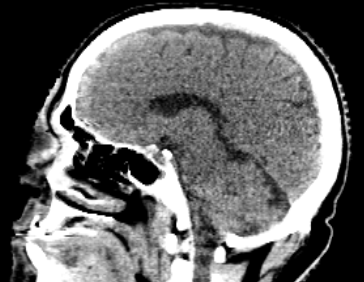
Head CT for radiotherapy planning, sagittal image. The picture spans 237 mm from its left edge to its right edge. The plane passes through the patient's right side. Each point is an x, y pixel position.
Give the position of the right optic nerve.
(137, 146)
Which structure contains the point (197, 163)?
The brainstem.
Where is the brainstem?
(197, 163)